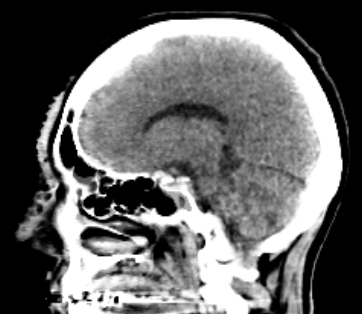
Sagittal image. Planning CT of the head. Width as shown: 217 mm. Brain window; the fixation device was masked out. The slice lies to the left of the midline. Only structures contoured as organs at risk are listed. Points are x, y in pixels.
{"brainstem": "(215, 192)", "left optic nerve": "(151, 177)"}